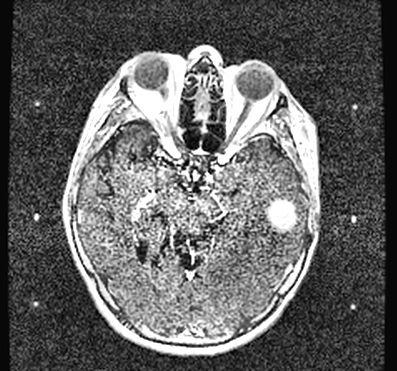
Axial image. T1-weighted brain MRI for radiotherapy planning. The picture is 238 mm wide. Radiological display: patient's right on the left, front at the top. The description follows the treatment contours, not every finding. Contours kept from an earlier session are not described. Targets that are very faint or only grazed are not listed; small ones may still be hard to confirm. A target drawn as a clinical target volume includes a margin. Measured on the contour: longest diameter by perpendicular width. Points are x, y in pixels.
A metastasis on the left, 23 x 20 mm: (282, 215).